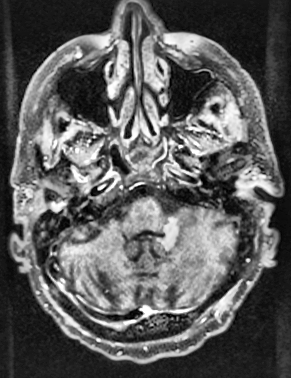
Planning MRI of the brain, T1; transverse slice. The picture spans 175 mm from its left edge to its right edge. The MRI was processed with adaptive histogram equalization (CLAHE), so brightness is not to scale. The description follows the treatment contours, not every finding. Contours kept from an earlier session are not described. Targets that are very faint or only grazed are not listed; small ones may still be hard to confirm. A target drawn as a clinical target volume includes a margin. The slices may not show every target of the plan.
A tumor in the left cerebellar hemisphere measures 20 x 13 mm.
Findings: The plan has a single target. Target: a tumor in the left cerebellar hemisphere, 22 x 28 x 14 mm (transverse, anteroposterior, craniocaudal), 1.2 mL.